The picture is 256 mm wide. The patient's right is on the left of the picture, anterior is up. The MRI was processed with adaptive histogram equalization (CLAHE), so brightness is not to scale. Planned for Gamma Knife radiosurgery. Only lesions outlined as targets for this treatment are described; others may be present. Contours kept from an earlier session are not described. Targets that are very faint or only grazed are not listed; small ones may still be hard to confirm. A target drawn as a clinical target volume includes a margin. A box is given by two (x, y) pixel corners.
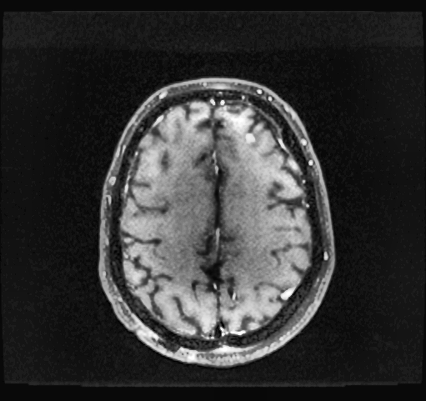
T1-weighted MRI of the head, axial image. A metastasis in the left frontal lobe measures 6 mm; position: box (246, 134)-(255, 143).